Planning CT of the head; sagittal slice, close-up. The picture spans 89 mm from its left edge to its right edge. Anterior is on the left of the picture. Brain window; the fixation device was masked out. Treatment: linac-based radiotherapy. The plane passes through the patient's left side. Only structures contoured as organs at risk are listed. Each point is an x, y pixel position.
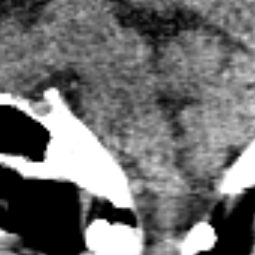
Brainstem: (113, 68). The optic chiasm is at (45, 69).